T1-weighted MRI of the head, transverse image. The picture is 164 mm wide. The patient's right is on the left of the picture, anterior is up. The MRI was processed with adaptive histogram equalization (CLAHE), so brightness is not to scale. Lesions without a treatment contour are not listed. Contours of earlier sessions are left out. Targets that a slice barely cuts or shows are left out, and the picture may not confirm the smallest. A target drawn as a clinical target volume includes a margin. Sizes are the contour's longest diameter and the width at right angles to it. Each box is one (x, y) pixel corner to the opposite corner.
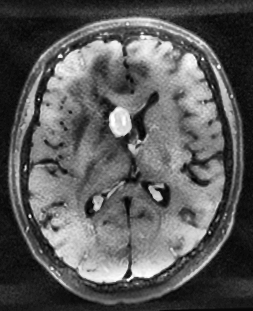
There is a metastasis in or next to the ventricles, 19 x 15 mm, at box (110, 107) to (131, 136).